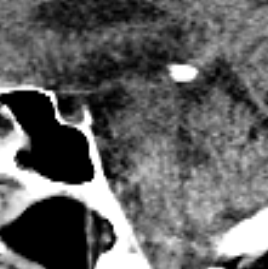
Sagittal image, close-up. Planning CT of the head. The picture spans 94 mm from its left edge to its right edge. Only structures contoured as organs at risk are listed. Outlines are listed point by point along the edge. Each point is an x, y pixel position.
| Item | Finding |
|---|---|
| Brainstem | outline 150,85 174,85 186,105 174,150 184,223 184,244 176,251 155,250 140,193 121,179 108,139 126,93 |